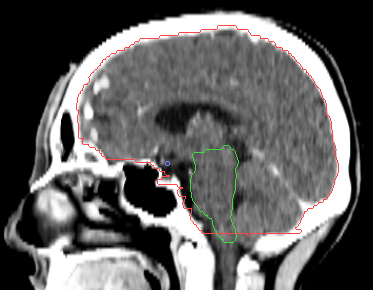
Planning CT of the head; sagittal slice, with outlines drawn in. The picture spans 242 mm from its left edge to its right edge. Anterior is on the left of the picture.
- Red: the brain.
- Blue: the optic chiasm.
- Green: the brainstem.